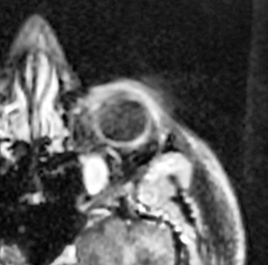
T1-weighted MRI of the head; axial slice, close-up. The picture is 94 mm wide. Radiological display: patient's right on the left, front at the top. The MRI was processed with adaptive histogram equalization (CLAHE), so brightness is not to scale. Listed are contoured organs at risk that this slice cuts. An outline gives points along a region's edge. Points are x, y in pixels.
Findings: The left eye is at outline 108,86 136,89 152,110 146,137 128,149 104,146 89,128 89,105.